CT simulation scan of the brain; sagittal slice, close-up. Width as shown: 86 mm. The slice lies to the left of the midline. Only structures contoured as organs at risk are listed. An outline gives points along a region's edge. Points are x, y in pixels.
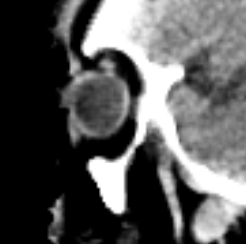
Findings: Position of the left eye: outline (77, 69) (103, 69) (119, 86) (125, 102) (107, 131) (80, 135) (58, 118) (58, 86).